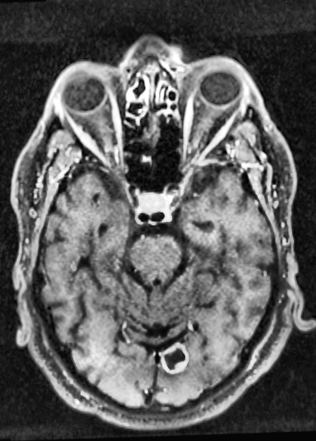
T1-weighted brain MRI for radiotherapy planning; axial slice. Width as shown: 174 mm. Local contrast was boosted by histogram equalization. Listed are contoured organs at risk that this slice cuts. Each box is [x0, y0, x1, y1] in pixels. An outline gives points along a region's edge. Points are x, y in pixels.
- The right optic nerve is at outline 105,151 108,151 116,160 116,162 120,169 119,170 116,169 116,167 114,165 109,163 108,159 105,157.
- Position of the brainstem: box [128, 234, 184, 287].
- The left optic nerve appears in 2 pieces: outline 188,165 190,165 187,174 187,177 181,184 178,184 177,183 178,177; outline 204,136 207,138 207,141 203,146 200,154 197,156 196,160 191,160 193,152.
- Position of the right eye: box [64, 64, 121, 120].
- The left eye is at box [185, 55, 242, 111].